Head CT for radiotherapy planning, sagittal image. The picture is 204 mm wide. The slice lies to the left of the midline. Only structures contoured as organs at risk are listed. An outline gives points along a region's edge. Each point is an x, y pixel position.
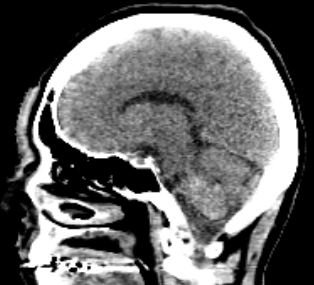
Brainstem: outline (183, 137) (190, 138) (189, 143) (195, 157) (195, 164) (192, 167) (196, 172) (185, 184) (193, 191) (205, 189) (202, 209) (195, 212) (189, 212) (191, 210) (185, 206) (188, 200) (187, 194) (185, 198) (177, 197) (168, 189) (166, 181) (161, 176) (163, 155) (153, 146) (158, 140).